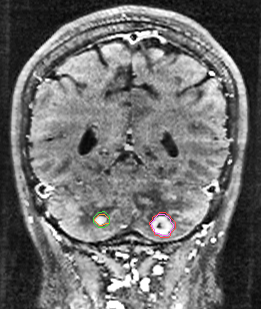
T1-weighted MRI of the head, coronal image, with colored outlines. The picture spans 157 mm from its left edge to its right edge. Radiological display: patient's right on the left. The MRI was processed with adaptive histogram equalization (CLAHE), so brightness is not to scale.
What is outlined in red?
The planning target volume (PTV).
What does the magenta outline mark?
The gross tumor volume (GTV) of a metastasis in the left cerebellar hemisphere.
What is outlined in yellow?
The combined planning target volume of several targets.
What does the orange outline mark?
The gross tumor volume (GTV) of a metastasis in the right cerebellar hemisphere.
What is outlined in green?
The planning target volume (PTV).